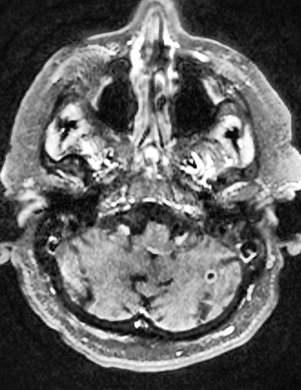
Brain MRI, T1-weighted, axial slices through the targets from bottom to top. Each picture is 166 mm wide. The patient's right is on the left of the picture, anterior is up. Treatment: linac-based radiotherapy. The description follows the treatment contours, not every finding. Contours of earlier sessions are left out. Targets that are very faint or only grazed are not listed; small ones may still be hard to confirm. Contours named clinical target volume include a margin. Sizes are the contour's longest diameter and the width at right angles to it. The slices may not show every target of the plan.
In the left cerebellar hemisphere, a metastasis of 8 x 7 mm.
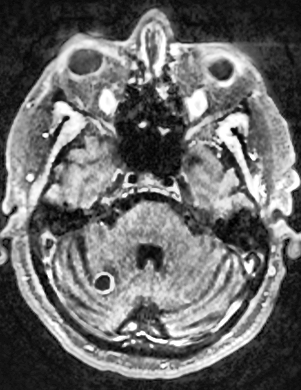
A metastasis in the right cerebellar hemisphere measures 13 mm.
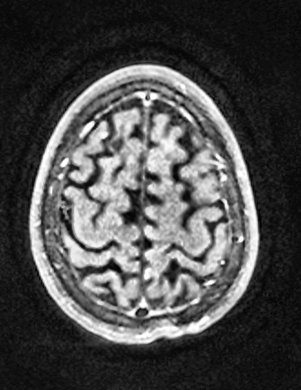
In the right frontal lobe, a metastasis of 6 mm.
- The plan has three targets with a total volume of 1.1 mL.
- The largest is the metastasis in the right cerebellar hemisphere, 0.84 mL.